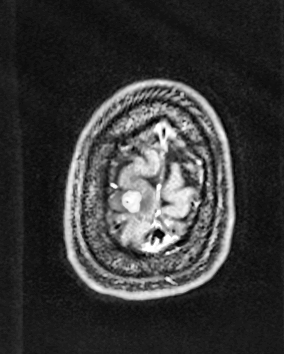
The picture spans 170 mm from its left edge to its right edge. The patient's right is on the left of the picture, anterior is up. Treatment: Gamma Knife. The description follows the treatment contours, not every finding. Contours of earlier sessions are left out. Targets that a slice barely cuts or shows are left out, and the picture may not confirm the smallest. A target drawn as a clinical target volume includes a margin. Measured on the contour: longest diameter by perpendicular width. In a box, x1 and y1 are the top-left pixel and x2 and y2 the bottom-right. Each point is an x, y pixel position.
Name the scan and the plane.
Axial image. Planning MRI of the brain, T1.
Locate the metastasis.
There is a metastasis in the right frontal lobe, 14 mm, at box x1=121 y1=188 x2=143 y2=211.